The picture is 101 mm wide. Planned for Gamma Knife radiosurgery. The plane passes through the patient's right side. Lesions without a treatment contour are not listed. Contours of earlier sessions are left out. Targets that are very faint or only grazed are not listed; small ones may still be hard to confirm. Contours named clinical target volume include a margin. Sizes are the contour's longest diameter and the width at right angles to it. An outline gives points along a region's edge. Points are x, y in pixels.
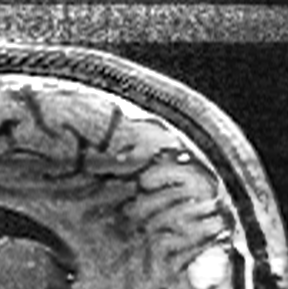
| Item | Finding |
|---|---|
| Study | Planning MRI of the brain, T1, sagittal image, close-up |
| Target | metastasis in the right frontoparietal region, 3 mm, outline 117,156 125,156 125,162 117,162 |